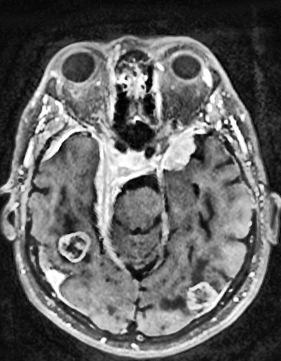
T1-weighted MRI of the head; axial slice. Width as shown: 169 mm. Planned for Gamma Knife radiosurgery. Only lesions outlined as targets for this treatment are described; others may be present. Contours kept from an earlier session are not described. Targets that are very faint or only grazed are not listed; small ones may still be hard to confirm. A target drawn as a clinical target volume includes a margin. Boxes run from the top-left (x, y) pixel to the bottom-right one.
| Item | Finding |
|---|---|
| Target 1 | metastasis in the right temporal lobe, 20 x 18 mm, box (58, 232) to (91, 263) |
| Target 2 | metastasis on the left, 20 x 18 mm, box (186, 283) to (219, 313) |